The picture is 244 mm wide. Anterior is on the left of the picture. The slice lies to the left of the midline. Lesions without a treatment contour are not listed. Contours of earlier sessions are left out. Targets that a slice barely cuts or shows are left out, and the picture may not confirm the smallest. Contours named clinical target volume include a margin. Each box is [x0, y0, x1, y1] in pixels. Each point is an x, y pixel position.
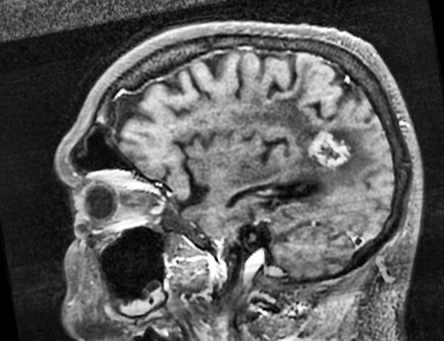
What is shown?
T1-weighted MRI of the head; sagittal slice.
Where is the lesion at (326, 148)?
There is a metastasis in the left periventricular region, 24 x 17 mm.